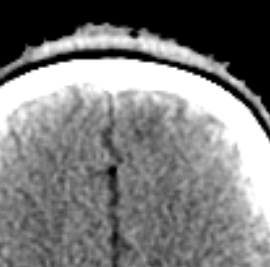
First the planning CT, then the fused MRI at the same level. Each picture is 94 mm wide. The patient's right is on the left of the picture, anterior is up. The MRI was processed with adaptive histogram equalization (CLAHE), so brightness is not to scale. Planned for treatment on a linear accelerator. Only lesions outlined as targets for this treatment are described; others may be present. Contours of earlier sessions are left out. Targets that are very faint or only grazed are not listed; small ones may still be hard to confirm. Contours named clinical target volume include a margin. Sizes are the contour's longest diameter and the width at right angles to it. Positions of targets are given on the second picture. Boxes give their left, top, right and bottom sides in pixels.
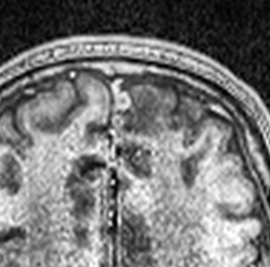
Findings: There is a metastasis in the left frontal lobe, 8 mm, at box left=114, top=96, right=135, bottom=117.